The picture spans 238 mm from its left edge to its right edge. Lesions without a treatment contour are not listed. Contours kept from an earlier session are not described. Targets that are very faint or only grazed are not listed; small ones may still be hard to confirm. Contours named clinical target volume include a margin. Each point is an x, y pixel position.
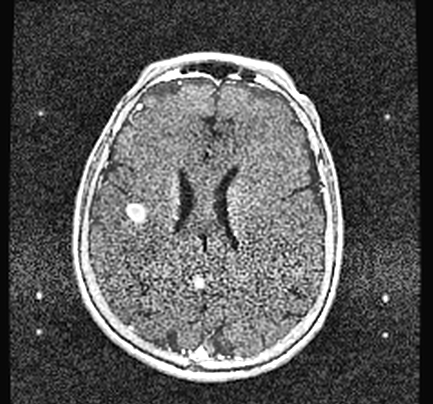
Brain MRI, T1-weighted, axial image. There is a metastasis on the right, 15 x 13 mm, at (134, 210). A metastasis, 10 x 7 mm: (199, 283).